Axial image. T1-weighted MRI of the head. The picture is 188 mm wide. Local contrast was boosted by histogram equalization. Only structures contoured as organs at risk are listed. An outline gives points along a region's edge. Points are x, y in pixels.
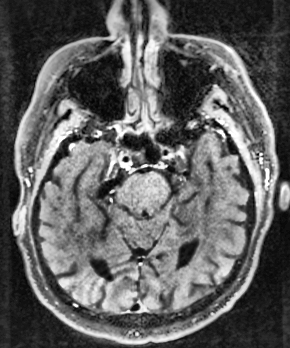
{"brainstem": "outline (152, 173) (167, 177) (171, 196) (157, 215) (149, 210) (140, 216) (133, 215) (125, 204) (118, 202) (117, 186) (134, 175)"}